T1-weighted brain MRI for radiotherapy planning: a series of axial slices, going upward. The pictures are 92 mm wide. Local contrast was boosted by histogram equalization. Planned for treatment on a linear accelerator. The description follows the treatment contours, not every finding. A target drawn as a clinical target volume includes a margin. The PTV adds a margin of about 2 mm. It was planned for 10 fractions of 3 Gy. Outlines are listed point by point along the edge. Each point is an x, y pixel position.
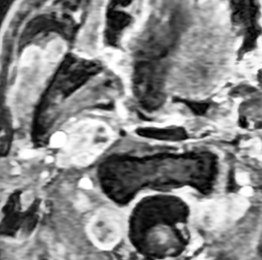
Axial: 22 mm across and 17 mm from front to back, outline 76,118 106,123 118,139 94,164 61,169 53,152.
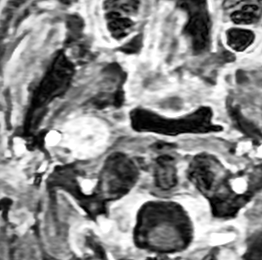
Axial: 17 mm across and 17 mm from front to back, outline 76,113 91,115 109,129 109,146 94,160 74,160 60,146 60,127.
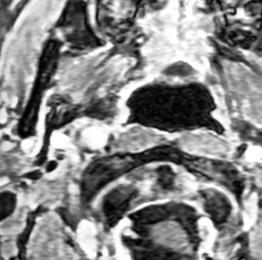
Axial: 17 mm across and 14 mm from front to back, outline 80,116 97,119 110,129 105,148 93,159 64,146 61,129.
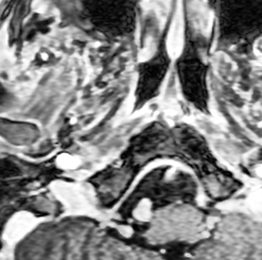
Axial: 37 mm across and 28 mm from front to back (largest piece).
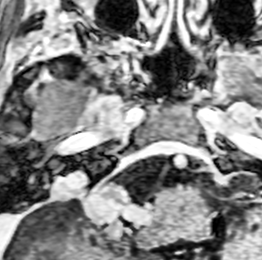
Axial: 36 mm across and 23 mm from front to back (largest piece), outline 76,170 95,180 102,176 124,178 153,203 153,218 136,225 124,237 113,237 80,204 51,198 55,180; outline 104,95 118,95 132,107 136,119 126,138 103,142 83,131 85,110.
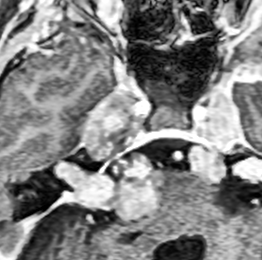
Axial: 36 mm across and 55 mm from front to back, outline 117,64 132,72 150,105 144,122 150,138 141,152 160,178 156,210 136,220 67,201 61,196 67,187 57,175 62,162 88,171 96,166 83,149 83,128 117,85.
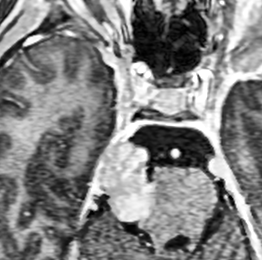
Axial: 24 mm across and 60 mm from front to back, outline 108,52 128,58 146,80 142,110 146,126 133,139 148,154 146,174 156,189 152,210 136,222 117,218 89,194 95,166 117,122 117,78.
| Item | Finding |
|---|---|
| Target | tumor on the right, 42 x 69 x 71 mm, 34.4 mL |
| Nearby organ at risk | brainstem, touching |